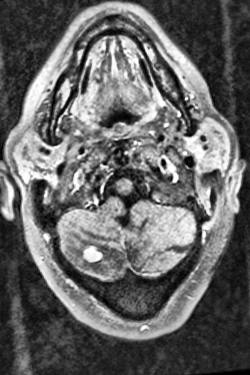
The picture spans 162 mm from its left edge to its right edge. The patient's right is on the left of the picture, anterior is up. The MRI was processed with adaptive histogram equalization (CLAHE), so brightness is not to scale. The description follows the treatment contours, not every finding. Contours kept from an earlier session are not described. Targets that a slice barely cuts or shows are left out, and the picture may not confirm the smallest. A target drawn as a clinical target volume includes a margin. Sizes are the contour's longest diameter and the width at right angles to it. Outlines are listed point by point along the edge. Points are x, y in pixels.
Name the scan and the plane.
Brain MRI, T1-weighted, transverse image.
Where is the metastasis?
A metastasis in the right cerebellar hemisphere, 12 x 11 mm: outline 91,245 98,252 102,252 102,257 94,262 90,262 84,257 84,250 88,249.